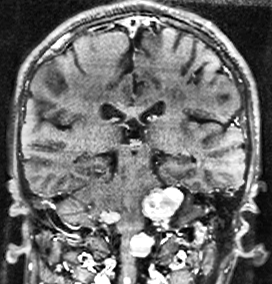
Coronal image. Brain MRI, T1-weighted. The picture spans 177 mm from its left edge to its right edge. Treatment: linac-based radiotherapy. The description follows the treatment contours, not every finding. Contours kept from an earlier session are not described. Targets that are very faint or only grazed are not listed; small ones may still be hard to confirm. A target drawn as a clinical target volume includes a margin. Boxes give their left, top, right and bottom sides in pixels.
- A tumor on the left, 30 x 23 mm: box left=142, top=187, right=184, bottom=229.